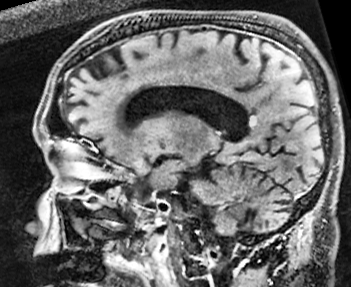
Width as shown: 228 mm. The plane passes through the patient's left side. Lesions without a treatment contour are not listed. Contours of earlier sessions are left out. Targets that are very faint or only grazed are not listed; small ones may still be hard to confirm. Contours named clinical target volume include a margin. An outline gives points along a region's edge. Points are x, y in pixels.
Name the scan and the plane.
Sagittal image. Planning MRI of the brain.
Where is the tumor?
A tumor in the left parietal lobe, 8 x 7 mm: outline 249,116 254,116 254,117 256,118 254,121 255,122 254,124 254,126 251,126 250,127 248,126 246,126 246,122 247,121 246,119 248,118.